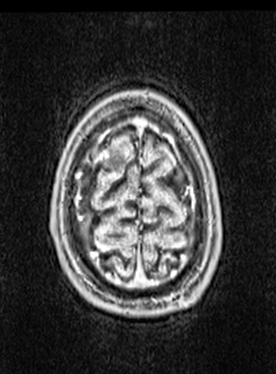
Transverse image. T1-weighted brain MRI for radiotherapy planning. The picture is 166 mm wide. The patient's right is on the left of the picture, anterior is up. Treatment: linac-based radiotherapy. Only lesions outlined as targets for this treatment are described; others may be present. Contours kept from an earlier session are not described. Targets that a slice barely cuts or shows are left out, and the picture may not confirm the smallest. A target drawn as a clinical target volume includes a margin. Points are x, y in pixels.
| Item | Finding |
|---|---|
| Target | metastasis in the right frontal lobe, 12 x 11 mm, (100, 155) |